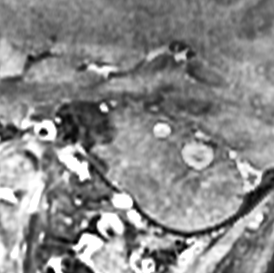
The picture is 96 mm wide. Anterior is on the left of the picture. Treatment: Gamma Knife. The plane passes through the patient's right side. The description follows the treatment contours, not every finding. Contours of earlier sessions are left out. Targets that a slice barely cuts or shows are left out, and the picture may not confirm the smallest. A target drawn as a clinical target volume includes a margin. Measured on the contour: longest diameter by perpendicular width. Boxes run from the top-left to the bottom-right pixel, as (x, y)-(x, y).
Findings: T1-weighted MRI of the head, sagittal image, close-up. There is a metastasis in the right cerebellar hemisphere, 7 x 5 mm, at box (151, 124)-(171, 137). A metastasis in the right cerebellar hemisphere, 11 x 10 mm: box (182, 141)-(214, 169).
Impression: 2 targets described on this slice.